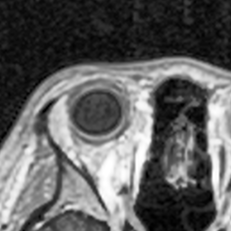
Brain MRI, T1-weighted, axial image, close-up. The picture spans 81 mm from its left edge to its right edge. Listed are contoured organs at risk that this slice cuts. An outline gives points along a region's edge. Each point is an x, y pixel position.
The right eye is at outline 91,84 114,86 135,108 135,134 110,158 75,152 61,126 70,95.